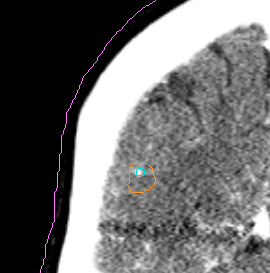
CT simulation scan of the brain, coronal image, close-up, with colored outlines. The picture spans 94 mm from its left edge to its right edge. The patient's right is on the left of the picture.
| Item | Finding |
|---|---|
| Cyan | the gross tumor volume (GTV) of a metastasis in the right temporo-occipital region |
| Orange | the prescription isodose surface of an earlier Gamma Knife session (18 Gy, 50% line) |
| Magenta | the external contour of the head |